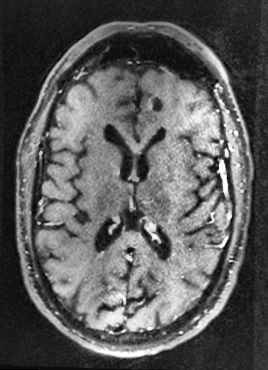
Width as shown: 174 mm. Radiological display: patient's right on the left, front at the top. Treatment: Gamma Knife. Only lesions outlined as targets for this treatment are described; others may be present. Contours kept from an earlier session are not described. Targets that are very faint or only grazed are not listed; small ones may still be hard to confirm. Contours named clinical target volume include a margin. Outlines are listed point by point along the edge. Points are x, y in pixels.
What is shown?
T1-weighted brain MRI for radiotherapy planning; transverse slice.
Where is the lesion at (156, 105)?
A metastasis in the left frontal lobe measures 13 x 11 mm.